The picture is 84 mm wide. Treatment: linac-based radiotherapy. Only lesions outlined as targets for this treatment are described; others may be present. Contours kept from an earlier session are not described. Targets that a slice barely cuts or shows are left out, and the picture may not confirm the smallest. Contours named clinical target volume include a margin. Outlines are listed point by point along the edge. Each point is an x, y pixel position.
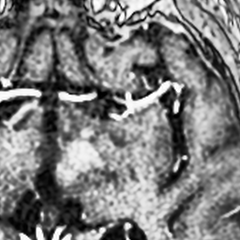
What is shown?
Planning MRI of the brain, T1; axial slice, close-up.
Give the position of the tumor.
A tumor on the left measures 24 x 14 mm; position: outline 84,127 92,127 97,132 93,144 103,154 103,167 92,171 75,188 61,188 56,183 56,172 66,158 70,141.